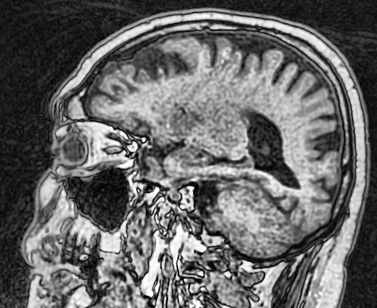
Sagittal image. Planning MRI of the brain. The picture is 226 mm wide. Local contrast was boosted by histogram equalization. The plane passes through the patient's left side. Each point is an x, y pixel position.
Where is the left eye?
(72, 150)
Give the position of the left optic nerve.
(122, 154)
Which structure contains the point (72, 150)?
The left eye.